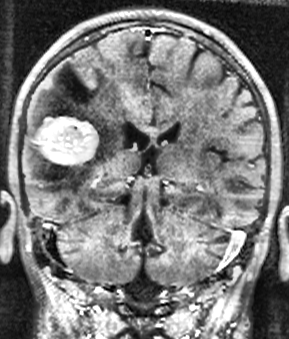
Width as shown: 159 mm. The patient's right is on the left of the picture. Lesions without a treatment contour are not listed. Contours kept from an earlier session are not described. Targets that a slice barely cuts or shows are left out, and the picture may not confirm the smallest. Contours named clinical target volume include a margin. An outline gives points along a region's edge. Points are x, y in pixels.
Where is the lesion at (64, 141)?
A metastasis of 38 x 29 mm lies on the right.
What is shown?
Coronal image. Planning MRI of the brain, T1.